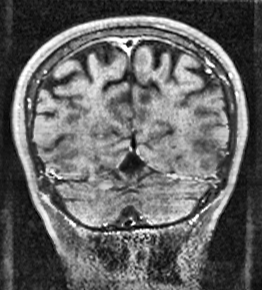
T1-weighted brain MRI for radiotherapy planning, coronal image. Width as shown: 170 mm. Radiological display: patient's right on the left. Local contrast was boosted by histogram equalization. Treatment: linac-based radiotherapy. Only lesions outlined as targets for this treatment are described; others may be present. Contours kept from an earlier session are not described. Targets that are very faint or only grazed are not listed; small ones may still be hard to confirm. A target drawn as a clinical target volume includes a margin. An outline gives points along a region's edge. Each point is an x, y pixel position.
A metastasis in the right cerebellar hemisphere measures 8 x 6 mm; position: outline (107, 181) (111, 181) (112, 188) (107, 190) (101, 189) (102, 183) (106, 183).